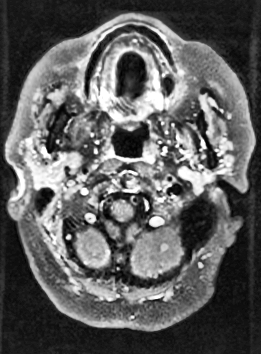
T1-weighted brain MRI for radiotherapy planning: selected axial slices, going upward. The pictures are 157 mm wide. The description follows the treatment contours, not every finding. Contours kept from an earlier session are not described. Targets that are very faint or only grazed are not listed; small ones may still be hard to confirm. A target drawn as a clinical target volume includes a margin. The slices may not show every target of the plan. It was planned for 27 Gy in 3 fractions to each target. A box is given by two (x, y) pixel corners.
A metastasis of 7 x 5 mm lies in the left cerebellar hemisphere.
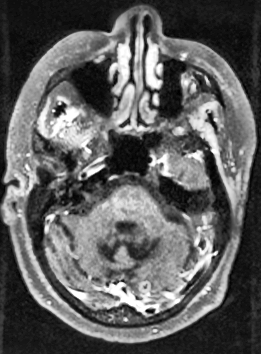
There is a metastasis along the left side of the tentorium, 9 mm, at box (138, 281)-(152, 295).
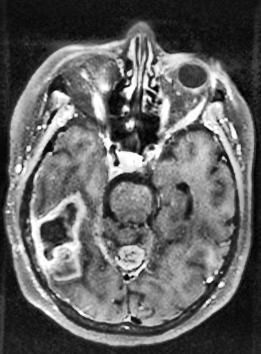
A metastasis of 19 x 15 mm lies in the cerebellar vermis.
The plan has three targets with a total volume of 2.4 mL. The largest is the metastasis in the cerebellar vermis, 2.0 mL.